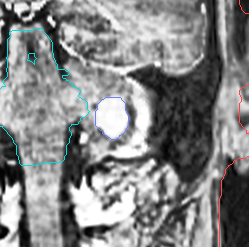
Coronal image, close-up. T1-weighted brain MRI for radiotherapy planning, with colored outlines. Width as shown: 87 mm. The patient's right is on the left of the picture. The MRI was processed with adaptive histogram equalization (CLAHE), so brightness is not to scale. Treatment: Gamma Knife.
- Blue: the gross tumor volume (GTV) of a metastasis in the left cerebellar hemisphere.
- Red: the external contour of the head.
- Cyan: the brainstem.